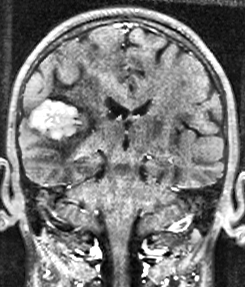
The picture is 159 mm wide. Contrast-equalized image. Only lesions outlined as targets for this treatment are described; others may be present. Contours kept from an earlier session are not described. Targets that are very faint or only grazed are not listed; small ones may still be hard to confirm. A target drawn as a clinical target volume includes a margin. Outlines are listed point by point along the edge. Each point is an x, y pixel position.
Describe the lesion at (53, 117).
A metastasis of 32 x 26 mm lies on the right.
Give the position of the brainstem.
outline 110,149 140,149 152,154 140,163 138,172 148,188 141,198 129,237 112,237 96,186 110,166 112,158 107,153
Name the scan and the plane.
Coronal image. Planning MRI of the brain, T1.